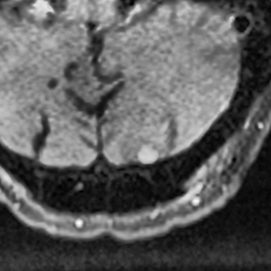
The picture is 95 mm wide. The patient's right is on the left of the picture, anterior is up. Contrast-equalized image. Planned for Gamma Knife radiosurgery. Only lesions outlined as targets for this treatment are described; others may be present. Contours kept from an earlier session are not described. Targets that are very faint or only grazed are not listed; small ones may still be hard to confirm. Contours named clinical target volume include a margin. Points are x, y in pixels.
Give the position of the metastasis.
There is a metastasis in the left cerebellar hemisphere, 7 x 6 mm, at (149, 156).
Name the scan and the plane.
Planning MRI of the brain; transverse slice, close-up.